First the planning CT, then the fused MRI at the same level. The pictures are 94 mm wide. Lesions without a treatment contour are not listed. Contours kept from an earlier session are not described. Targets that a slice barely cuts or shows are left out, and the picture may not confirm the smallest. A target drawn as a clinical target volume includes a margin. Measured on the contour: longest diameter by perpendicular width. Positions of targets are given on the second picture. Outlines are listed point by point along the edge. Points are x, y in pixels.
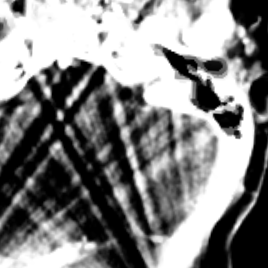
The brainstem is at outline 81,72 108,93 102,134 39,141 24,111 27,100 47,77.
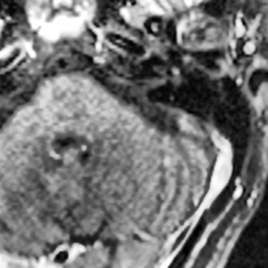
A metastasis in the left cerebellar hemisphere, 3 mm: outline 166,157 170,157 171,161 169,167 164,164.